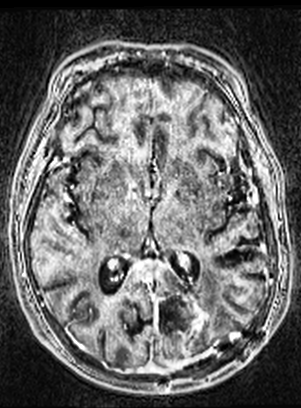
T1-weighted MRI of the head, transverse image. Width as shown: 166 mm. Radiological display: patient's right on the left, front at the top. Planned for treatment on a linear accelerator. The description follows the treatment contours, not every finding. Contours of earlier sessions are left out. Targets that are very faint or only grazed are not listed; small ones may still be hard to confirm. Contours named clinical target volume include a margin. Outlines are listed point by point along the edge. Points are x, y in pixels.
There is a clinical target volume around a surgical cavity in the left parieto-occipital region, 48 x 32 mm, at outline (167, 289) (183, 294) (208, 314) (204, 362) (186, 374) (164, 372) (155, 352) (155, 309) (161, 291).